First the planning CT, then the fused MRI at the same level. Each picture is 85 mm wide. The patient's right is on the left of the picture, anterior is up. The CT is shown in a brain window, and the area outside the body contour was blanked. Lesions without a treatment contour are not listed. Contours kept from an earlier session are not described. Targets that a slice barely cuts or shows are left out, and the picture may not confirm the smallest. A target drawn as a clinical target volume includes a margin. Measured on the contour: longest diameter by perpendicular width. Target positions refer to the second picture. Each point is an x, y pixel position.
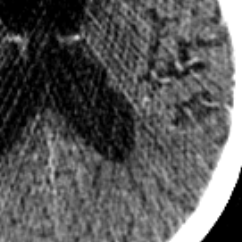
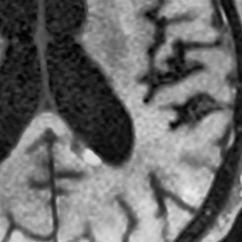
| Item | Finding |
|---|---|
| Target | tumor in the left parietal lobe, 7 x 6 mm, (90, 153) |